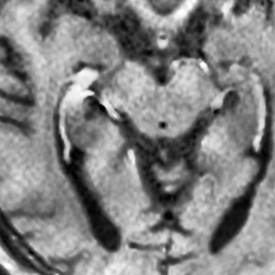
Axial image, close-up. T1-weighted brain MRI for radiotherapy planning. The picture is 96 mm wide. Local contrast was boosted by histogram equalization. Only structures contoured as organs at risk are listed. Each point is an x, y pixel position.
Findings: The brainstem is at (171, 108).